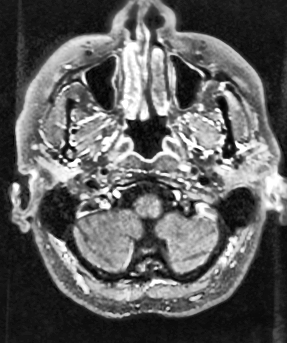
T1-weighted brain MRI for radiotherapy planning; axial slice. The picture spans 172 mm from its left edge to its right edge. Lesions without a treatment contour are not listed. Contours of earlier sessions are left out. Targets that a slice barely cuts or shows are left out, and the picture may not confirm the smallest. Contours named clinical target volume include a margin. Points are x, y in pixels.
There is a metastasis in the right cerebellopontine region, 4 mm, at (130, 210).